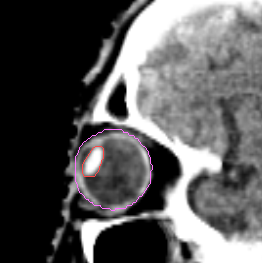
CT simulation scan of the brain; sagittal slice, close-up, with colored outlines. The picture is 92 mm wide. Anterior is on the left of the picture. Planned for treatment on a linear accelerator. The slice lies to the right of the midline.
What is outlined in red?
The right lens.
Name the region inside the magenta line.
The right eye.